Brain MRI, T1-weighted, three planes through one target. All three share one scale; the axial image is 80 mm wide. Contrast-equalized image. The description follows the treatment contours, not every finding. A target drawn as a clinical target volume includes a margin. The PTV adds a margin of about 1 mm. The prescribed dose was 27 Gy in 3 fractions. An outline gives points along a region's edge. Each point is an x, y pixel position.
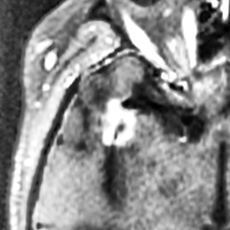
Axial: 13 mm across and 17 mm from front to back.
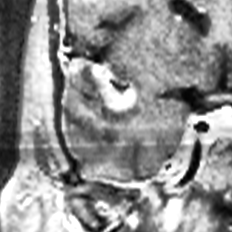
Coronal: 26 mm wide and 19 mm high, outline (73, 59) (86, 59) (96, 65) (106, 65) (122, 85) (135, 88) (137, 99) (134, 107) (120, 114) (106, 108) (89, 65) (79, 71) (76, 79) (68, 82) (62, 66) (64, 62) (71, 62).
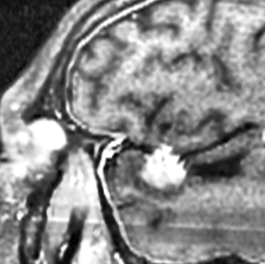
Sagittal: 15 mm from front to back and 14 mm high, outline (158, 148) (170, 148) (174, 156) (186, 160) (186, 176) (180, 185) (155, 188) (142, 178) (146, 157).
- The metastasis in the right temporal lobe measures 26 mm from side to side, 20 mm from front to back and 20 mm in height, with a volume of 2.2 mL.